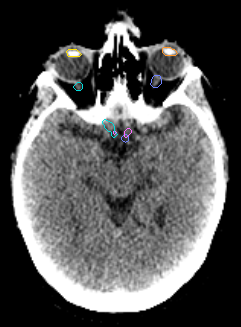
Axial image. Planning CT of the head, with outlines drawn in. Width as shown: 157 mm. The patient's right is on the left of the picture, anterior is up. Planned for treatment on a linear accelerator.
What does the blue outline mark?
The left optic nerve.
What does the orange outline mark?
The left lens.
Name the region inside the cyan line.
The right optic nerve.
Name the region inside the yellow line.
The right lens.
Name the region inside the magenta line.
The optic chiasm.